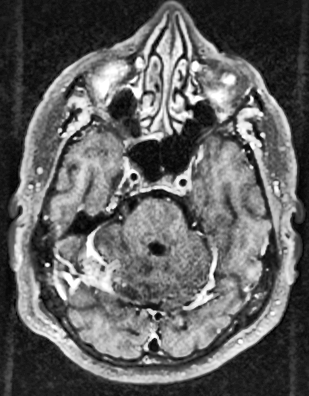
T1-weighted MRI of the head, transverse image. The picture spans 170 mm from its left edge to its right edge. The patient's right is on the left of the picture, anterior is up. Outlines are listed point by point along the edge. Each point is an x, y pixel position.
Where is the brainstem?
outline 154,201 168,202 181,210 189,225 189,241 145,242 127,233 125,222 135,205